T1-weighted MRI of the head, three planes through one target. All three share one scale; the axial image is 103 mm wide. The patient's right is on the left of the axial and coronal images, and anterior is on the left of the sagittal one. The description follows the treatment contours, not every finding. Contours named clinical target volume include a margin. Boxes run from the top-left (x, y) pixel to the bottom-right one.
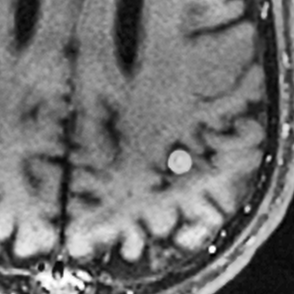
Axial: 9 mm across and 8 mm from front to back, box (168, 152) to (194, 176).
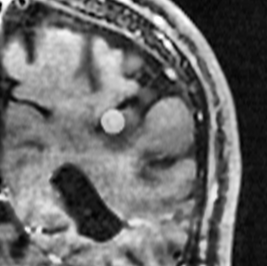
Coronal: 9 mm wide and 8 mm high, box (101, 110) to (127, 134).
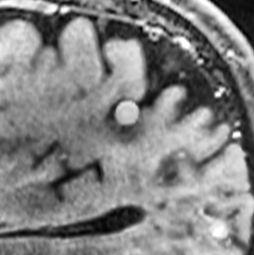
Sagittal: 8 mm from front to back and 8 mm high, box (117, 102) to (141, 125).
Findings: Target: a metastasis in the left parietal lobe, 9 x 8 x 8 mm (transverse, anteroposterior, craniocaudal), 0.29 mL.